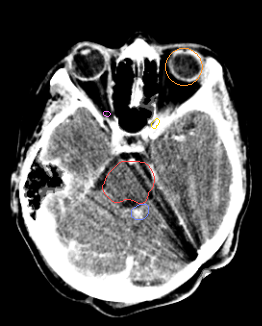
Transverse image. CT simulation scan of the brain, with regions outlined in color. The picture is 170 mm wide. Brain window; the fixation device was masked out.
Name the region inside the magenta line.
The right optic nerve.
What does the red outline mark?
The brainstem.
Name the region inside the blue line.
The gross tumor volume (GTV) of a metastasis in the left cerebellar hemisphere.
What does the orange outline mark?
The left eye.
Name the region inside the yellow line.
The left optic nerve.